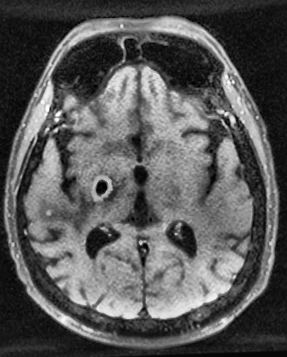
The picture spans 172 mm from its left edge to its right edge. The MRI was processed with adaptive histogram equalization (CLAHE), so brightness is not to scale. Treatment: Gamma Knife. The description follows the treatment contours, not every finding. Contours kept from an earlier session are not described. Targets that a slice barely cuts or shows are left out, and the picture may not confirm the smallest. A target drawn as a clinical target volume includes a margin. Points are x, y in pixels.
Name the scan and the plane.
Head MRI for radiotherapy planning; axial slice.
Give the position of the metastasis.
There is a metastasis in the right deep gray matter region, 15 x 12 mm, at (100, 188).